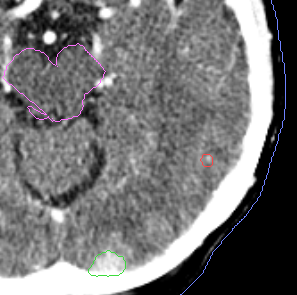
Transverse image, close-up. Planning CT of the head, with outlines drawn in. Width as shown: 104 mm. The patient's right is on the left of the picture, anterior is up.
- Red: the gross tumor volume (GTV) of a metastasis in the left temporal lobe.
- Green: the gross tumor volume (GTV) of a metastasis in the left occipital lobe.
- Magenta: the brainstem.
- Blue: the external contour of the head.